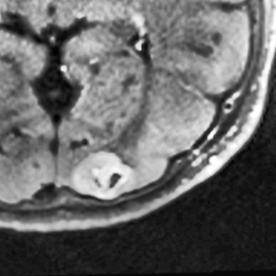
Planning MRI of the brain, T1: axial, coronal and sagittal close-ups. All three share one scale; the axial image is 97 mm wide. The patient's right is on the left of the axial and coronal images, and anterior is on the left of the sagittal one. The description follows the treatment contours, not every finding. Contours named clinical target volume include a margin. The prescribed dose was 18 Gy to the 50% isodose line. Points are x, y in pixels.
Axial: 23 mm across and 17 mm from front to back, (102, 175).
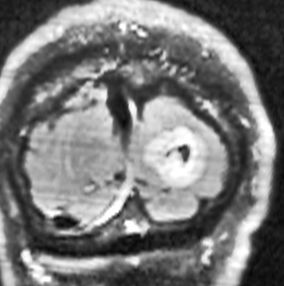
Coronal: 23 mm wide and 22 mm high.
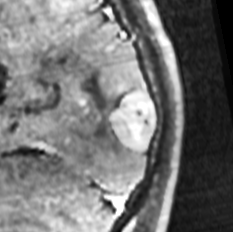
Sagittal: 17 mm from front to back and 22 mm high, (134, 118).
- Target: a metastasis in the left occipital lobe, 23 x 17 x 22 mm (transverse, anteroposterior, craniocaudal), 3.3 mL.